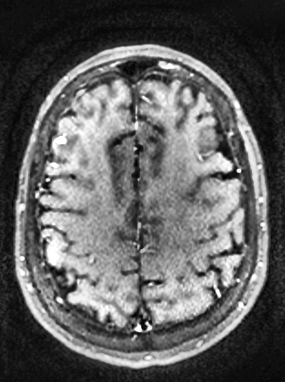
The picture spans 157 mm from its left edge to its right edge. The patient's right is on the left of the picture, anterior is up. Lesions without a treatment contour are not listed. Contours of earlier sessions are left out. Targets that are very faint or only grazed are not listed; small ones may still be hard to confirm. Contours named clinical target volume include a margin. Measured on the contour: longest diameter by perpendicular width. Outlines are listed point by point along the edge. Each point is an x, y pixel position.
Findings: T1-weighted MRI of the head, transverse image. There is a metastasis in the right frontal lobe, 5 mm, at outline 57,140 65,140 66,144 58,145.
Impression: Metastasis in the right frontal lobe.